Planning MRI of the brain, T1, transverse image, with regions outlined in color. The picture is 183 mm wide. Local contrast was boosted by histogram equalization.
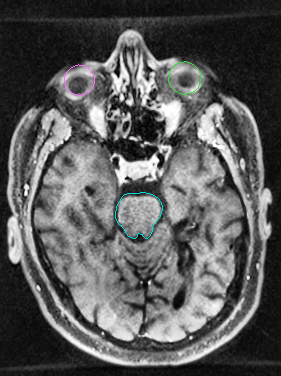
{"green": "the left eye", "magenta": "the right eye", "cyan": "the brainstem"}